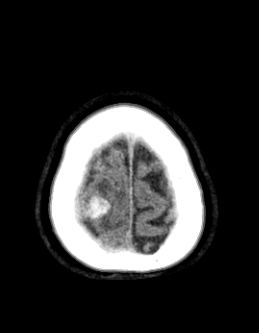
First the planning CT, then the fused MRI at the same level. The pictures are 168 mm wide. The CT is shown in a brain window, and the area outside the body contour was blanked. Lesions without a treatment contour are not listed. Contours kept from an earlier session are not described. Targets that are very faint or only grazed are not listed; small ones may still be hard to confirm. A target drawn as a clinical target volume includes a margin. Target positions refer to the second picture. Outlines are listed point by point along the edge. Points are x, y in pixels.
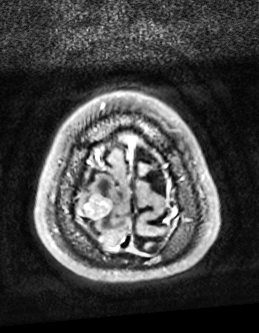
Findings: There is a metastasis in the right frontal lobe, 18 x 17 mm, at outline 94,194 108,198 112,204 111,210 100,219 88,216 84,209 84,204.